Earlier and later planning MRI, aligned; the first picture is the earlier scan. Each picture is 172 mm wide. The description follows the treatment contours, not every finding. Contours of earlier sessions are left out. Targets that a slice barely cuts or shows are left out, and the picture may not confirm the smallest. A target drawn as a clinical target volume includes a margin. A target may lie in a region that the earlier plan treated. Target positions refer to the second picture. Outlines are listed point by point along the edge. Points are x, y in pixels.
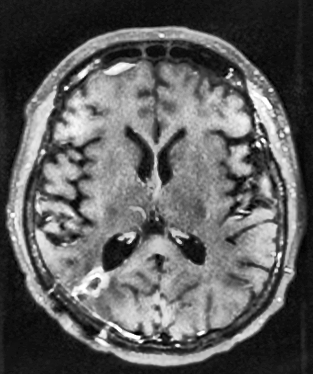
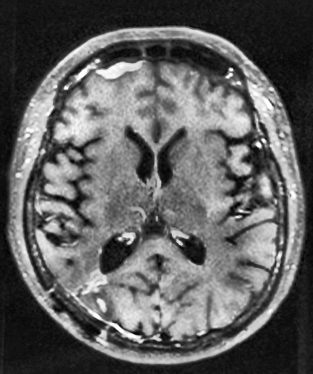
On the later scan a metastasis in the right frontal lobe was outlined as a target, 27 x 8 mm, position outline 145,60 146,62 144,62 140,66 140,68 135,71 124,71 122,74 118,74 117,77 105,77 103,74 99,74 98,71 100,68 109,68 111,65 114,65 119,61 126,61 128,63 133,64 138,61; it was not a target in the earlier plan.